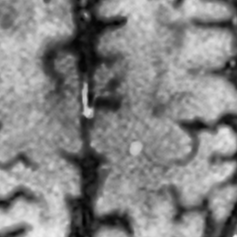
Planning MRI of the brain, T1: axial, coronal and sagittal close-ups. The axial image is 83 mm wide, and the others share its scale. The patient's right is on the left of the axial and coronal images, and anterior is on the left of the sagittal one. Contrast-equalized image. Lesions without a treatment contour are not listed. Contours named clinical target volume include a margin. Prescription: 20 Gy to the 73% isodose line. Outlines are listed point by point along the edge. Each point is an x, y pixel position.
Axial: 3 mm across and 4 mm from front to back, outline (134, 144) (142, 145) (138, 155) (133, 153).
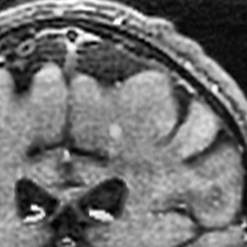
Coronal: 3 mm wide and 4 mm high, outline (113, 126) (120, 126) (119, 137) (112, 134).
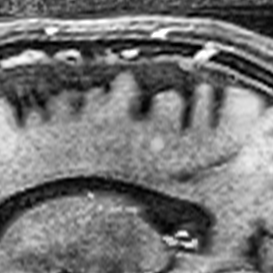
Sagittal: 3 mm from front to back and 4 mm high.
Findings: Target: a metastasis in the left frontal lobe, 3 x 4 x 4 mm (transverse, anteroposterior, craniocaudal), 0.02 mL.